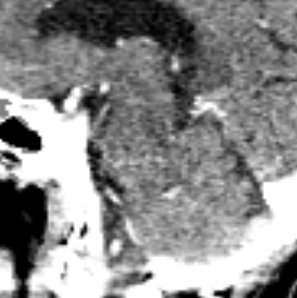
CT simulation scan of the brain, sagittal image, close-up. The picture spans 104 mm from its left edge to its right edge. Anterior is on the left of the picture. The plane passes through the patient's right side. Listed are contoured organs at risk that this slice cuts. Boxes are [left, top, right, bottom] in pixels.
{"brainstem": "box [100, 82, 172, 216]", "right optic nerve": "box [22, 105, 45, 114]"}